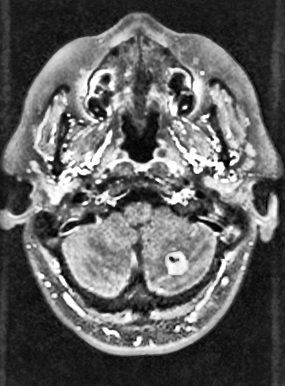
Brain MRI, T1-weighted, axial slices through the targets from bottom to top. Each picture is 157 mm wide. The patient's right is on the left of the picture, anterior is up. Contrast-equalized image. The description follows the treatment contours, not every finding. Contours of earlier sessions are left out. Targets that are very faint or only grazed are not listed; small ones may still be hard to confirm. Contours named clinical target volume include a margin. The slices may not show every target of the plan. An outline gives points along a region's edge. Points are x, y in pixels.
A metastasis in the left cerebellar hemisphere measures 17 x 14 mm.
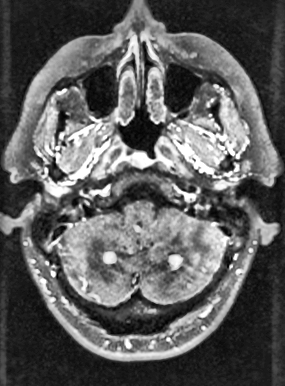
There is a metastasis in the right cerebellar hemisphere, 9 mm, at outline (108, 250) (117, 252) (117, 256) (119, 258) (117, 264) (106, 264) (104, 262) (104, 254). A metastasis in the left cerebellar hemisphere, 10 x 9 mm: outline (171, 253) (179, 253) (185, 259) (185, 264) (175, 271) (169, 262).
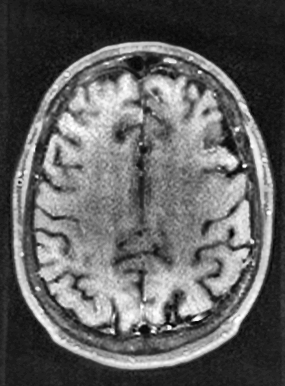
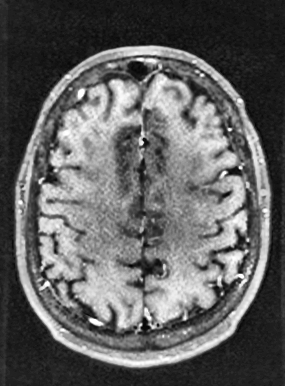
A metastasis in the right frontal lobe, 5 mm: outline (65, 131) (70, 133) (68, 138) (63, 138) (62, 135).
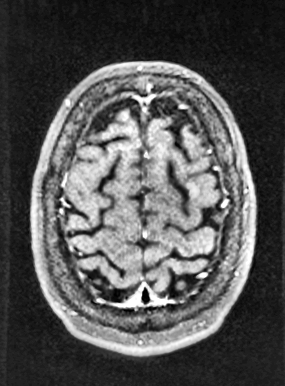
There is a metastasis in the left frontal lobe, 10 x 7 mm.
- Largest target on these slices: metastasis in the left cerebellar hemisphere, 1.0 mL.